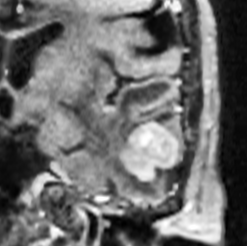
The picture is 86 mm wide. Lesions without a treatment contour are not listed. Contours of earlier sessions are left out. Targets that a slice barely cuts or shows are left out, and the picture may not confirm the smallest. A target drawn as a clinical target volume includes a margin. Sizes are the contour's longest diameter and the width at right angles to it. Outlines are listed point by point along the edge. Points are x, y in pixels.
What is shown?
Coronal image, close-up. Planning MRI of the brain, T1.
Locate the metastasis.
There is a metastasis in the left temporal lobe, 21 x 19 mm, at outline 146,123 168,129 178,141 180,157 172,169 157,169 153,181 139,181 127,169 123,153 134,149 137,142 131,135 138,134.